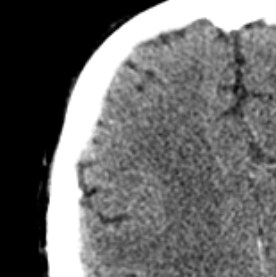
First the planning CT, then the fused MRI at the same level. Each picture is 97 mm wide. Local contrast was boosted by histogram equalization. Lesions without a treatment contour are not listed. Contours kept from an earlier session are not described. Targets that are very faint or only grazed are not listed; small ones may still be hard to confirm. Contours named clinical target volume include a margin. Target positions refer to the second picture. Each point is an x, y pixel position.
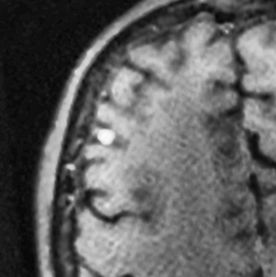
- A metastasis in the right frontal lobe measures 6 mm; position: (106, 137).